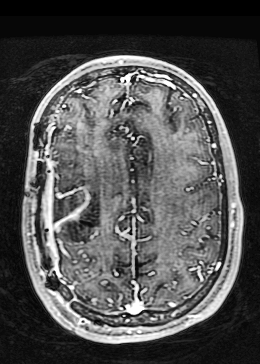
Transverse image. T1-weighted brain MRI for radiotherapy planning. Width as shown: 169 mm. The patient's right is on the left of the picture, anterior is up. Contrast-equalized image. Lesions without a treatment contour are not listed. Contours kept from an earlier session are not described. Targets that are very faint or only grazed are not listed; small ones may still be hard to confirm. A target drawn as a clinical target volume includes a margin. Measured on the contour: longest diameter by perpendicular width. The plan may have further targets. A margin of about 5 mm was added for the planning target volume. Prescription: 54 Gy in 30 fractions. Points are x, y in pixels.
There is a tumor in the right frontoparietal region, 43 x 38 mm, at (77, 212).
- The plan has a single target.
- Target: a tumor in the right frontoparietal region, 45 x 48 x 44 mm (transverse, anteroposterior, craniocaudal), 34.6 mL.